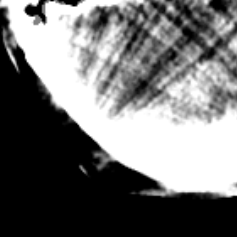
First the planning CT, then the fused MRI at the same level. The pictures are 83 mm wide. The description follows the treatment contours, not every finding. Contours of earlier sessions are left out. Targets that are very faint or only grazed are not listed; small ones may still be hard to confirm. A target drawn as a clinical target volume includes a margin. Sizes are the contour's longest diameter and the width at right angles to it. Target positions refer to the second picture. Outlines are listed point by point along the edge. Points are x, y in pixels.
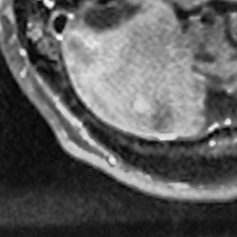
A metastasis in the right cerebellar hemisphere measures 7 x 5 mm; position: outline (137, 99) (147, 102) (150, 106) (150, 113) (139, 113) (135, 109) (133, 105).